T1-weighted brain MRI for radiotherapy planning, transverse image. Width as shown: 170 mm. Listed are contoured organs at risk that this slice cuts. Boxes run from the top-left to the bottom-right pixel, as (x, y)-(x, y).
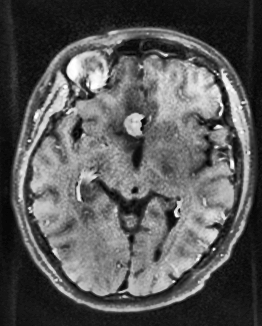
- Brainstem: box (104, 156)-(164, 202).
- Right optic tract: box (107, 152)-(114, 160).